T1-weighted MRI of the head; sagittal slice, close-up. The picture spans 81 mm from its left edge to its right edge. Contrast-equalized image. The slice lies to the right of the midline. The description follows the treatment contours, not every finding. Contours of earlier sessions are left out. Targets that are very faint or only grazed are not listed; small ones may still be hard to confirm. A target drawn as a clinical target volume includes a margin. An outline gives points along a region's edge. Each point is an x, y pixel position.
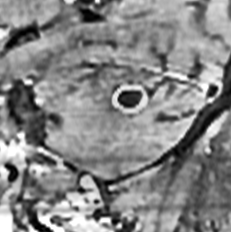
- A metastasis in the right cerebellar hemisphere, 13 mm: outline 119,82 138,82 144,88 146,99 136,116 123,114 111,104.